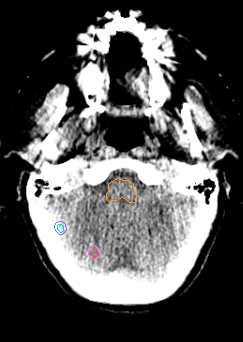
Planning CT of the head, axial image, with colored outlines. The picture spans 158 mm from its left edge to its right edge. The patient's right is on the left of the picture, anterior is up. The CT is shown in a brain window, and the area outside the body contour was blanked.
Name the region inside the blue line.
The planning target volume (PTV).
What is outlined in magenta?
The planning target volume (PTV).
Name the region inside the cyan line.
The gross tumor volume (GTV) of a metastasis in the right cerebellar hemisphere.
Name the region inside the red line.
The gross tumor volume (GTV) of a metastasis in the right cerebellar hemisphere.
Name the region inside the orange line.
The brainstem.